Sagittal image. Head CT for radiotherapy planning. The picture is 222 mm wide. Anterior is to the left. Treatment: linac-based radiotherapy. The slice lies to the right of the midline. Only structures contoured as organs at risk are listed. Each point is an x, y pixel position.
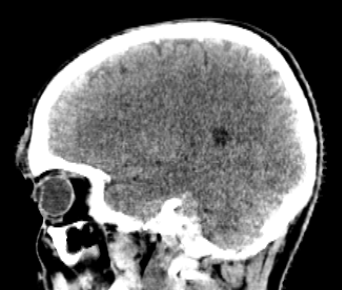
Findings: Right lens: (42, 194). The right eye is at (55, 195).